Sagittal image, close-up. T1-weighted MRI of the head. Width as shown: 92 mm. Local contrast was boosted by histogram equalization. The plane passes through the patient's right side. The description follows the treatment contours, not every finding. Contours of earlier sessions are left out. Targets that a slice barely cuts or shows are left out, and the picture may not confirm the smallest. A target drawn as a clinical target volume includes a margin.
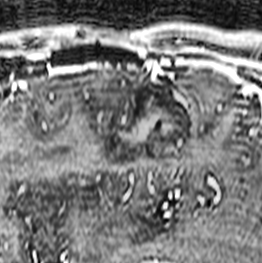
Findings: A tumor of 21 x 18 mm lies in the right frontoparietal region.
Impression: Tumor in the right frontoparietal region.